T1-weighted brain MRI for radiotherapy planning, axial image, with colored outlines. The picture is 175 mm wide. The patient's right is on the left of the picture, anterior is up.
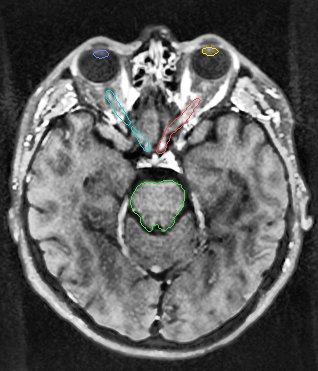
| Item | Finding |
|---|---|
| Blue | the right lens |
| Cyan | the right optic nerve |
| Red | the left optic nerve |
| Yellow | the left lens |
| Green | the brainstem |